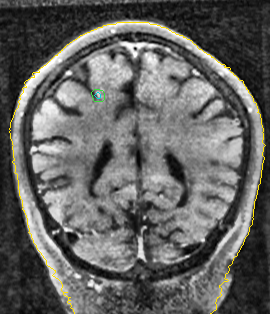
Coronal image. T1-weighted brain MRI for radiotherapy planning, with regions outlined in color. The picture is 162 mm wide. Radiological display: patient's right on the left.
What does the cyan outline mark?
The gross tumor volume (GTV) of a metastasis in the right precentral gyrus.
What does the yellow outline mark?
The external contour of the head.
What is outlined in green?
The combined planning target volume of several targets.